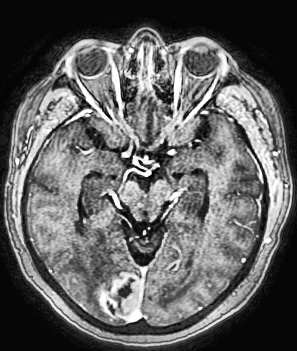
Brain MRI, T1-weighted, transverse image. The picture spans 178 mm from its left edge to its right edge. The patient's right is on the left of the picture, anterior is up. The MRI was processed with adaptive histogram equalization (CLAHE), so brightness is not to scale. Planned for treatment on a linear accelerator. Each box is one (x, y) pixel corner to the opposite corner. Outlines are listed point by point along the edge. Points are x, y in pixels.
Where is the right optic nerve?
outline 106,93 107,96 111,100 112,104 115,107 118,116 124,124 124,128 118,124 115,117 112,114 112,112 106,103 106,100 104,95
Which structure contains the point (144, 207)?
The brainstem.
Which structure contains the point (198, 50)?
The left lens.
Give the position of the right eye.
box (71, 40) to (114, 81)
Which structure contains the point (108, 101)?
The right optic nerve.